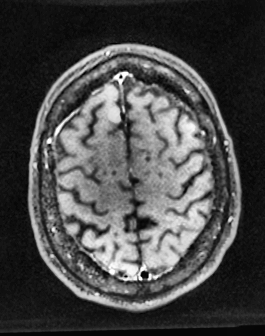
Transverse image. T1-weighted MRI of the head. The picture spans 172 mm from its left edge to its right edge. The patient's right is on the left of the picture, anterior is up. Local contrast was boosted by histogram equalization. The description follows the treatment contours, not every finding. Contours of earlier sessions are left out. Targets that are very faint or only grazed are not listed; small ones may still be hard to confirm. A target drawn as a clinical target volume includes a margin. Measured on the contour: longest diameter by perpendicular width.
Findings: A metastasis in the right frontal lobe measures 13 x 9 mm.
Impression: Metastasis in the right frontal lobe.